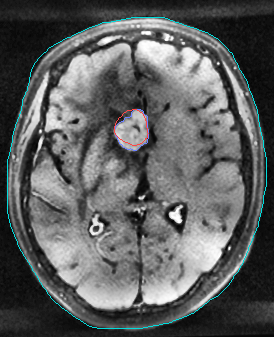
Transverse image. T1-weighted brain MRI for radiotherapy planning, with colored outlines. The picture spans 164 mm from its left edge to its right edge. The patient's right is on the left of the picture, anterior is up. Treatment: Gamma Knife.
{"blue": "the gross tumor volume (GTV) of a metastasis in or next to the ventricles", "red": "the prescription isodose surface of an earlier Gamma Knife session (17 Gy, 50% line)", "cyan": "the external contour of the head"}